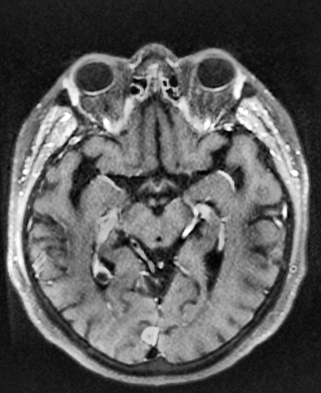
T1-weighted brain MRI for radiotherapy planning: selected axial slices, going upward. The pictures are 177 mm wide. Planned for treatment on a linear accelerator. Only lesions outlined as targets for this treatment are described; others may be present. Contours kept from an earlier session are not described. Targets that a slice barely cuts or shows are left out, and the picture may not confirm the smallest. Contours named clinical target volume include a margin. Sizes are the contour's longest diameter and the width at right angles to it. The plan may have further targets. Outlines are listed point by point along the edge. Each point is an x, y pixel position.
A metastasis in the right occipital lobe measures 11 mm.
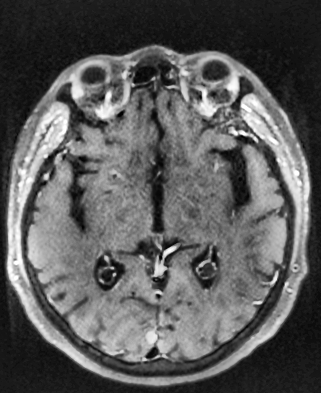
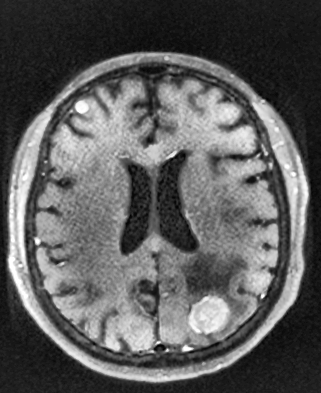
There is a metastasis in the right frontal lobe, 7 mm. A metastasis in the left precuneus measures 25 x 21 mm.
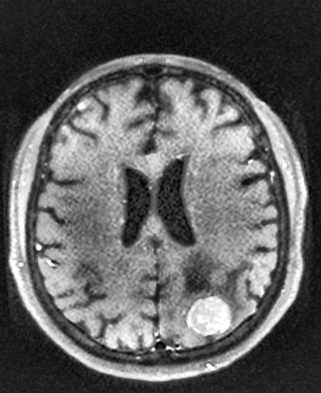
There is a metastasis in the right frontal lobe, 4 mm, at outline 80,103 85,103 86,104 86,107 84,110 80,110 79,109 79,104. A metastasis in the left precuneus measures 25 x 23 mm; position: outline 204,298 220,298 228,306 232,326 227,331 202,336 189,327 190,307.
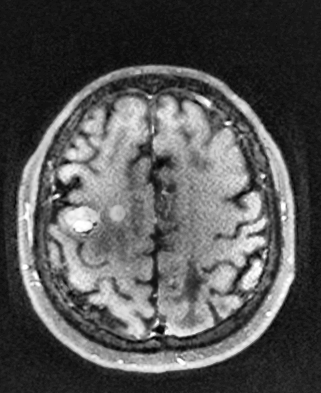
A metastasis in the right frontal lobe measures 19 x 14 mm. A metastasis of 9 mm lies in the right frontal lobe.
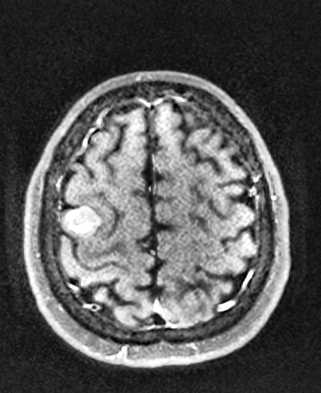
There is a metastasis in the right frontal lobe, 21 x 17 mm, at outline 82,207 91,208 101,218 101,225 98,226 95,233 89,237 70,233 64,220 71,210 80,209.
Findings: The largest target shown is the metastasis in the left precuneus, 6.6 mL.